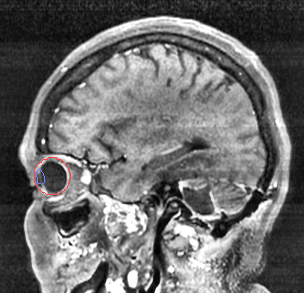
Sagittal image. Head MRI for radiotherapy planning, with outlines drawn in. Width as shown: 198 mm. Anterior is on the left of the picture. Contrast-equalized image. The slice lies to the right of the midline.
- Blue: the right lens.
- Red: the right eye.